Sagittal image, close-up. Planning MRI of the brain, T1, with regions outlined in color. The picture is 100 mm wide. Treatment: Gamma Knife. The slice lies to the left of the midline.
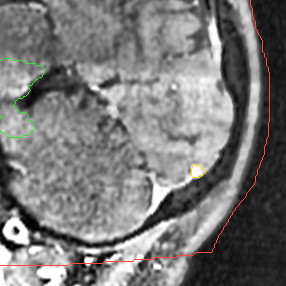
- Yellow: the gross tumor volume (GTV) of a metastasis on the left.
- Red: the external contour of the head.
- Green: the brainstem.